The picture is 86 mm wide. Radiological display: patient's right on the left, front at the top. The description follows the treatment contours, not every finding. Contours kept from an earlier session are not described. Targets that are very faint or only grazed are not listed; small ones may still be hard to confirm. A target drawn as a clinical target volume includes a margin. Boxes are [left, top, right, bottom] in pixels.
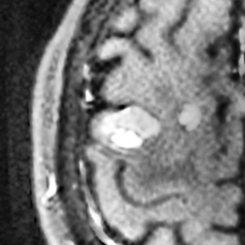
Findings: Transverse image, close-up. Planning MRI of the brain, T1. A metastasis in the right frontal lobe measures 22 x 14 mm; position: box [98, 110, 161, 149]. A metastasis in the right frontal lobe measures 7 mm; position: box [183, 106, 201, 126].
Impression: 2 targets described on this slice.